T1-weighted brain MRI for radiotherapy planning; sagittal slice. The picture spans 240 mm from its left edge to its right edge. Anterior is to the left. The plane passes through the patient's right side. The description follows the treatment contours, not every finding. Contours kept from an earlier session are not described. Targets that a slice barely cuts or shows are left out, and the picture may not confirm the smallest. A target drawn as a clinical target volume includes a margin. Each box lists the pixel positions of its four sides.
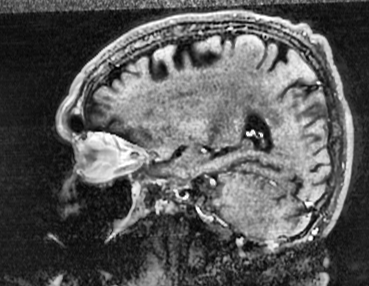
A surgical cavity in the right cerebellar hemisphere, 22 mm: box left=281, top=199, right=312, bottom=230.